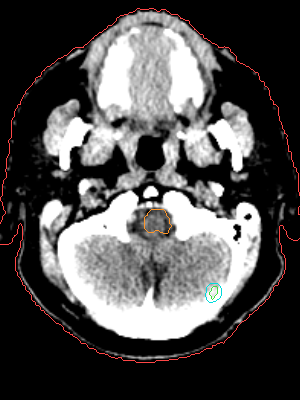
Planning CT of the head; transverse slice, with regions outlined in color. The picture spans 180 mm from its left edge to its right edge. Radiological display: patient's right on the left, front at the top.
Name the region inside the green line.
The gross tumor volume (GTV) of a metastasis in the left cerebellar hemisphere.
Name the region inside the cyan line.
The planning target volume (PTV).
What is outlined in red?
The external contour of the head.
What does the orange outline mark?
The brainstem.